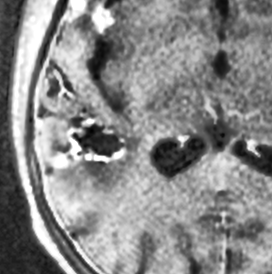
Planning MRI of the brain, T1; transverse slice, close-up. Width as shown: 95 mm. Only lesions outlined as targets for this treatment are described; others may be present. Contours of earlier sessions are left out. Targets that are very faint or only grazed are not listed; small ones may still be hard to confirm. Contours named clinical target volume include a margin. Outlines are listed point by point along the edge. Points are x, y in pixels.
There is a metastasis in the right temporal lobe, 27 x 19 mm, at outline (86, 114) (97, 116) (122, 136) (125, 156) (120, 163) (77, 162) (56, 168) (51, 157) (66, 148) (71, 125).